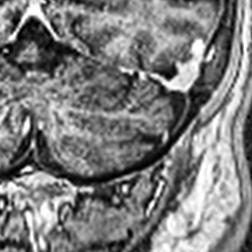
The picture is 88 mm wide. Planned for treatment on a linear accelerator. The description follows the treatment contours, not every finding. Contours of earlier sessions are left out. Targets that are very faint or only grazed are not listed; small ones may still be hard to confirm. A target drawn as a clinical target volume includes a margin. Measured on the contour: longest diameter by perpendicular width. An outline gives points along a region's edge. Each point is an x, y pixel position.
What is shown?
Coronal image, close-up. Brain MRI, T1-weighted.
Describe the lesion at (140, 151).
There is a metastasis in the left cerebellar hemisphere, 5 mm.